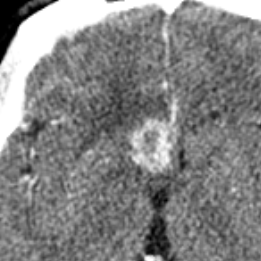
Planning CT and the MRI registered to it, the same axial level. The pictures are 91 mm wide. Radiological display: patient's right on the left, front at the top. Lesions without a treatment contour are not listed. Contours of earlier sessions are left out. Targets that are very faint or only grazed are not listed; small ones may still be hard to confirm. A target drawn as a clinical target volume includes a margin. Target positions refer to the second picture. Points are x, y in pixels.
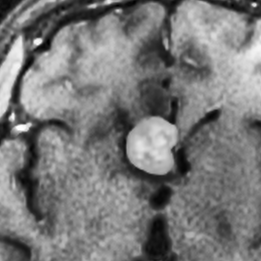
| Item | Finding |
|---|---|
| Target | metastasis in the corpus callosum, 22 x 19 mm, (153, 144) |